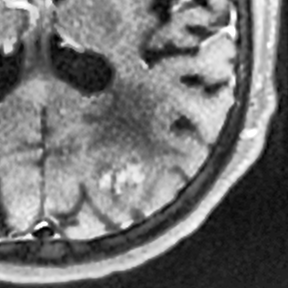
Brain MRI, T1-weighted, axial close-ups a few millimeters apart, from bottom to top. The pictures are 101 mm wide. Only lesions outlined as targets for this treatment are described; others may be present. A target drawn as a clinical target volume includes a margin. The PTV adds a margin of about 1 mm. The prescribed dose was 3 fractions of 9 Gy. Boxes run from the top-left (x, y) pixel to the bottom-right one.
Axial: 18 mm across and 13 mm from front to back, box (94, 159) to (145, 197).
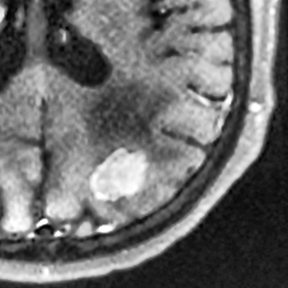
Axial: 21 mm across and 20 mm from front to back, box (90, 145) to (151, 203).
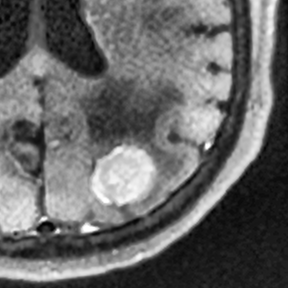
Axial: 23 mm across and 21 mm from front to back.
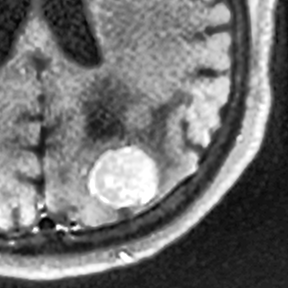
Axial: 24 mm across and 21 mm from front to back, box (90, 149) to (159, 208).
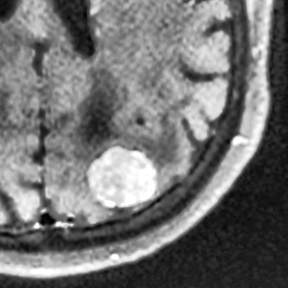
Axial: 24 mm across and 21 mm from front to back.
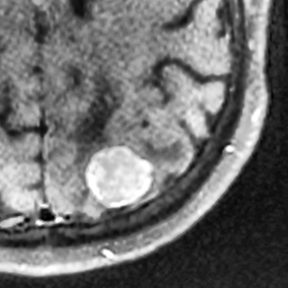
Axial: 21 mm across and 21 mm from front to back, box (88, 147) to (147, 206).
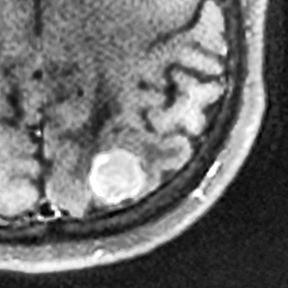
Axial: 17 mm across and 17 mm from front to back.
- The metastasis in the left precuneus measures 25 mm from side to side, 22 mm from front to back and 25 mm in height, with a volume of 6.6 mL.